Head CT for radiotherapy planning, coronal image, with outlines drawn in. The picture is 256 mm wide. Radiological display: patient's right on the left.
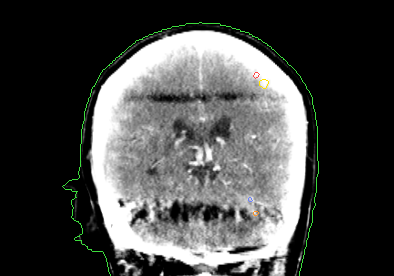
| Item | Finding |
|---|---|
| Orange | the gross tumor volume (GTV) of a metastasis in the left cerebellar hemisphere |
| Yellow | the gross tumor volume (GTV) of a metastasis in the left frontoparietal region |
| Blue | the gross tumor volume (GTV) of a metastasis on the left |
| Red | the gross tumor volume (GTV) of a metastasis in the left frontal lobe |
| Green | the external contour of the head |